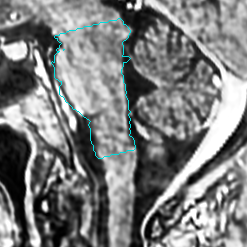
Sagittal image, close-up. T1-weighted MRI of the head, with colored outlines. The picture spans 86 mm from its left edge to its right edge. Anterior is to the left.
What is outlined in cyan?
The brainstem.